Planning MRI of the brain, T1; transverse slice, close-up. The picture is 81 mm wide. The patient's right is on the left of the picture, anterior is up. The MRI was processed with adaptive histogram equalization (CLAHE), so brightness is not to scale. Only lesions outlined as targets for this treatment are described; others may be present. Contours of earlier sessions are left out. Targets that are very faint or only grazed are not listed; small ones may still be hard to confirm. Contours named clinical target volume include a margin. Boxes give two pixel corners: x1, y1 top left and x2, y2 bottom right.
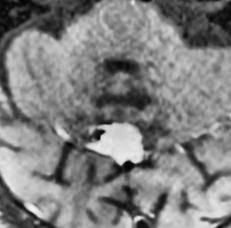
{"target": "metastasis in the cerebellum, 23 x 17 mm, box x1=83 y1=128 x2=145 y2=172", "brainstem": "box x1=73 y1=2 x2=182 y2=67"}